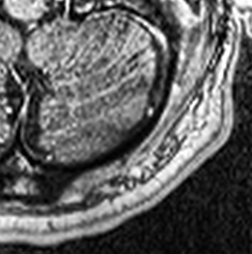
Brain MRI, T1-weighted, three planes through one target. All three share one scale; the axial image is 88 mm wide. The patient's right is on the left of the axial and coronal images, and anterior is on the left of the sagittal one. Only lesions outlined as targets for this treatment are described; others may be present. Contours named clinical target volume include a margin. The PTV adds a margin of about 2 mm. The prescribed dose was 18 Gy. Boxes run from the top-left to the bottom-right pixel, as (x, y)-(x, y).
Axial: 3 mm across and 7 mm from front to back.
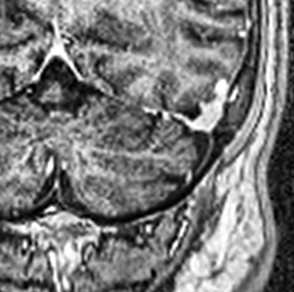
Coronal: 4 mm wide and 4 mm high, box (159, 186)-(169, 198).
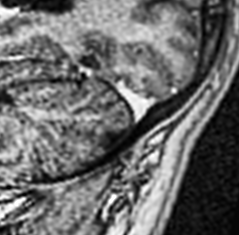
Sagittal: 7 mm from front to back and 4 mm high, box (85, 146)-(104, 158).
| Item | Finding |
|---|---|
| Target | metastasis in the left cerebellar hemisphere, 4 x 7 x 4 mm, 0.06 mL |